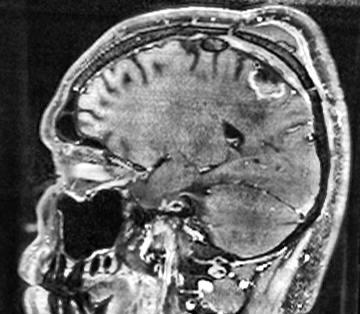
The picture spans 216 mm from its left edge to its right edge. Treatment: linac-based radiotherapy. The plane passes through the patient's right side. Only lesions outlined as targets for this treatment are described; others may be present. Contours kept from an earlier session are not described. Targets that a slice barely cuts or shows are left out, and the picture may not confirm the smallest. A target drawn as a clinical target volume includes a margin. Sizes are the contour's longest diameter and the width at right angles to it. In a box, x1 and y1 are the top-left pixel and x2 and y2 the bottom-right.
Sagittal image. Planning MRI of the brain, T1. A metastasis in the right parietal lobe, 26 x 21 mm: box x1=249 y1=65 x2=288 y2=103.